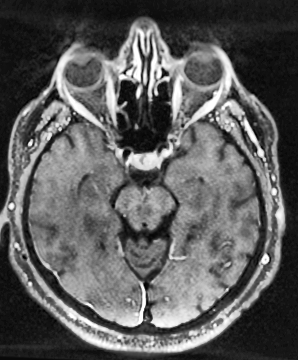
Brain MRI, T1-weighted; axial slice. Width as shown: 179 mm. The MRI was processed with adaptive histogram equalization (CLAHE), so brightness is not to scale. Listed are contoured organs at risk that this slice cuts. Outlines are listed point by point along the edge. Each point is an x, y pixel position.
The left eye is at outline 196,50 210,50 223,62 226,77 217,91 198,95 181,81 181,66. Position of the brainstem: outline 124,186 139,186 143,190 166,186 176,196 176,211 167,214 155,232 135,231 130,218 114,207 114,197. Right eye: outline 76,51 93,51 104,65 102,83 89,93 71,91 62,79 66,58.